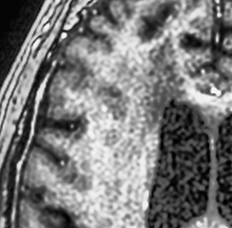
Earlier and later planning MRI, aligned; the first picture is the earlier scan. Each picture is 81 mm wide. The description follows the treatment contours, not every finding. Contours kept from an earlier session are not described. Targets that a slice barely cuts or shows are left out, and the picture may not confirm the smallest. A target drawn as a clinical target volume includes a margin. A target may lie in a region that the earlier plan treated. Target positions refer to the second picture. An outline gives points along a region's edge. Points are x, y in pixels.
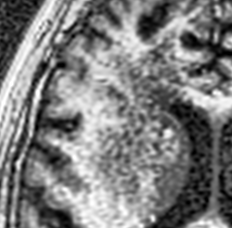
Findings: On the later scan a clinical target volume on the right was outlined as a new target, 70 x 36 mm, position outline 171,22 180,27 193,73 193,95 173,109 183,134 183,175 163,212 141,220 107,203 86,169 86,143 112,90 99,57 114,39 147,42; the earlier plan had no target here.